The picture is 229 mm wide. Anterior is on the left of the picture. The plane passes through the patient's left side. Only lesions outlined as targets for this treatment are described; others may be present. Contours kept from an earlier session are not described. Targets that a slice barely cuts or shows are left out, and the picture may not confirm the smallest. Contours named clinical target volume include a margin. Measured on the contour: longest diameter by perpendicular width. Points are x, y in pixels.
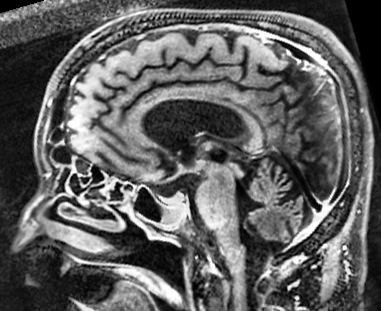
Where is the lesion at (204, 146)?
In or next to the ventricles, a tumor of 6 mm.
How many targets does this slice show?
Two.
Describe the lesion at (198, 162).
A tumor on the left measures 6 mm.
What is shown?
Head MRI for radiotherapy planning, sagittal image.